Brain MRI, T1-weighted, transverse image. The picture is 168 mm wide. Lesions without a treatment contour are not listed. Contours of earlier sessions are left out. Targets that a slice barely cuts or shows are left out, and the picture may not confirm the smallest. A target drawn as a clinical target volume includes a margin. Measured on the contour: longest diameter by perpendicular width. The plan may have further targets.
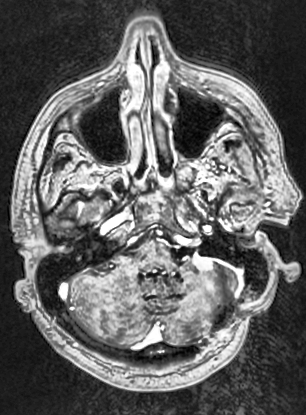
A metastasis in the left cerebellar hemisphere measures 14 x 10 mm.
The plan has a single target. The metastasis in the left cerebellar hemisphere measures 12 mm from side to side, 12 mm from front to back and 15 mm in height, with a volume of 0.87 mL. It lies 3 mm from the brainstem.